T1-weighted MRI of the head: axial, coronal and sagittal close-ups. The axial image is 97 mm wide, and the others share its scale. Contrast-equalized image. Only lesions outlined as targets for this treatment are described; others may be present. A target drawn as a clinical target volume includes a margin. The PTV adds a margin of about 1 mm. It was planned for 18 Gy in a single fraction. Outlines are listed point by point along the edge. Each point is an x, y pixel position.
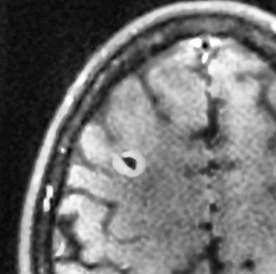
Axial: 12 mm across and 9 mm from front to back, outline 121,154 136,154 145,165 143,175 131,180 117,176 112,160.
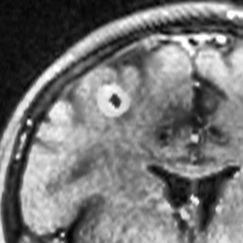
Coronal: 12 mm wide and 12 mm high, outline 108,87 118,90 130,104 129,113 115,122 105,121 105,118 99,113 96,103 96,97.
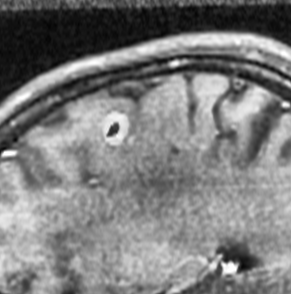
Sagittal: 9 mm from front to back and 12 mm high, outline 112,116 127,119 130,127 127,141 120,150 112,150 105,138 105,125.
{"target": "metastasis in the right frontal lobe, 12 x 9 x 12 mm, 0.57 mL"}